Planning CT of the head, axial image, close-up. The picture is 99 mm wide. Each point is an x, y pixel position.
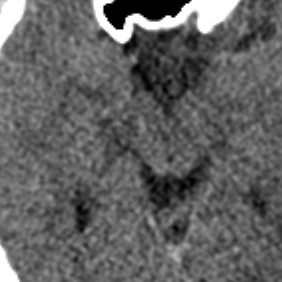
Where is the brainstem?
(167, 144)